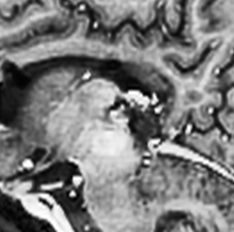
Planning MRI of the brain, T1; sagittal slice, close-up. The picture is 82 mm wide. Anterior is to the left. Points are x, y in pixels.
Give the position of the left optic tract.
(48, 160)
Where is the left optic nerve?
(9, 181)
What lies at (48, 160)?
The left optic tract.